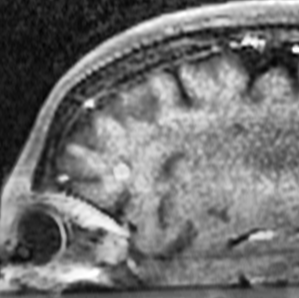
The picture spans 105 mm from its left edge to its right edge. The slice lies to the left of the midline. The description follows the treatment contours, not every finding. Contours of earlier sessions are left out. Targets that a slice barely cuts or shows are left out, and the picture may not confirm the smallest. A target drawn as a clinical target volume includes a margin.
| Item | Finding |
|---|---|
| Study | Planning MRI of the brain, T1, sagittal image, close-up |
| Target | metastasis in the left frontal lobe, 7 mm |